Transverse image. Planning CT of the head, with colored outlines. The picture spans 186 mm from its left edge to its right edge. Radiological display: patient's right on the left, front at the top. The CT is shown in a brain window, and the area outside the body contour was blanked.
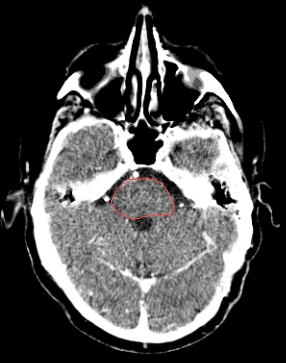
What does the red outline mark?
The brainstem.